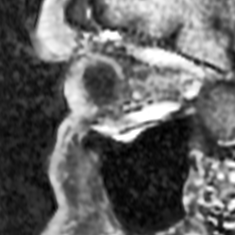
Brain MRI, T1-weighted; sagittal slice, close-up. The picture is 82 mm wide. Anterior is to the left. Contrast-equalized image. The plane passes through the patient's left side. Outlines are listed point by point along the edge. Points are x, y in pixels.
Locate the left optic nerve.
outline 156,76 171,76 173,79 181,79 183,85 180,88 160,88 152,82
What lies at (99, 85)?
The left eye.
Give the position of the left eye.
outline 88,55 112,55 131,76 131,93 118,112 87,115 69,96 71,71